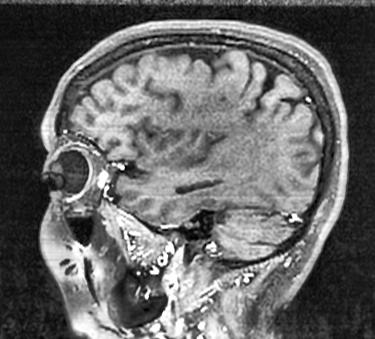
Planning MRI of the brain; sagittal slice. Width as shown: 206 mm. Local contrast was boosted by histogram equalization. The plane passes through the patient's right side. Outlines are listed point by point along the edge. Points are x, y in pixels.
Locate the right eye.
outline 64,148 79,152 91,169 88,185 69,197 50,191 42,180 47,159
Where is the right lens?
outline 54,165 58,165 60,169 59,179 56,182 53,181 53,177 51,174
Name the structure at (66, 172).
The right eye.